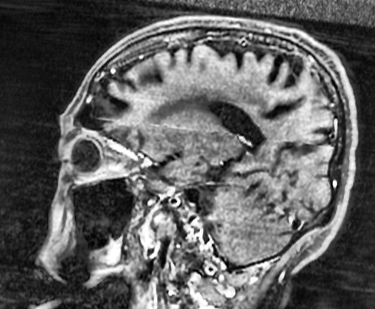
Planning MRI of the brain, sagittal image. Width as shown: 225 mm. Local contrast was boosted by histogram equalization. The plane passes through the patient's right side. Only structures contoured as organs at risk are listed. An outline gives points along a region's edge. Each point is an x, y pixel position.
{"right optic nerve": "outline 116,160 119,160 123,163 125,163 125,166 118,165 115,162", "right eye": "outline 74,135 90,136 99,146 99,163 86,176 70,173 60,162 60,147"}